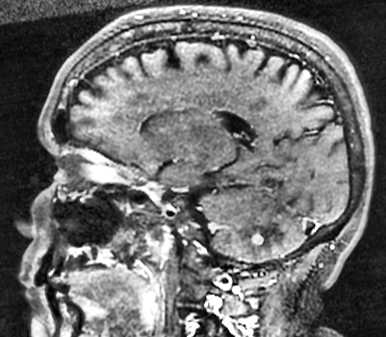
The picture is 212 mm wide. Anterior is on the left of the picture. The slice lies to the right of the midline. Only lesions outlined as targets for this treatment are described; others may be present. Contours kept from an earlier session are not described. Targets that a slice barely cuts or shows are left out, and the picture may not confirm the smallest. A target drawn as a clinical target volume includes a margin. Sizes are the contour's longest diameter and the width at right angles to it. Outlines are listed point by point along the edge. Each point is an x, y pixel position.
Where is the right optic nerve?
outline (120, 171) (133, 171) (138, 173) (136, 175) (132, 175) (131, 176) (126, 176) (120, 174)
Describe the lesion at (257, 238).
A metastasis of 8 mm lies in the right cerebellar hemisphere.
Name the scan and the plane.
Sagittal image. T1-weighted brain MRI for radiotherapy planning.